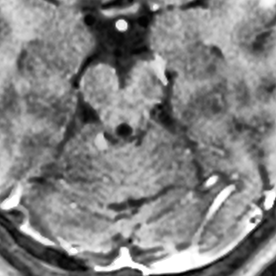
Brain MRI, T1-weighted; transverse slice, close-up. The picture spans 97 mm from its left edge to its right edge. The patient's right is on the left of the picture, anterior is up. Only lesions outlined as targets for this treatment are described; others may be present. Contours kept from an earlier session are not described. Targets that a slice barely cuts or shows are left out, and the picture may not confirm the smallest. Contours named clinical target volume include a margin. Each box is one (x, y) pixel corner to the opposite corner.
- There is a metastasis in the right cerebellar hemisphere, 9 x 6 mm, at box (92, 129) to (111, 152).